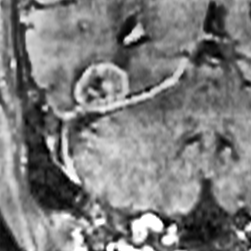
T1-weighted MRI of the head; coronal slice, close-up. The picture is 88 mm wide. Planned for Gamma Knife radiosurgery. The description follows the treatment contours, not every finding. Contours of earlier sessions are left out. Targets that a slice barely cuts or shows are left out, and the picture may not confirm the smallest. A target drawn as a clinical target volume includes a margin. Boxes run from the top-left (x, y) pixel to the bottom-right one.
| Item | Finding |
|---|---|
| Target | metastasis in the right temporal lobe, 20 x 17 mm, box (74, 64) to (128, 107) |